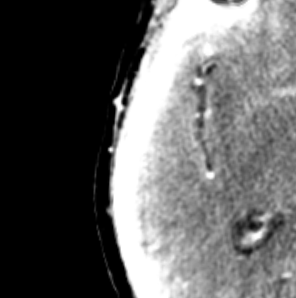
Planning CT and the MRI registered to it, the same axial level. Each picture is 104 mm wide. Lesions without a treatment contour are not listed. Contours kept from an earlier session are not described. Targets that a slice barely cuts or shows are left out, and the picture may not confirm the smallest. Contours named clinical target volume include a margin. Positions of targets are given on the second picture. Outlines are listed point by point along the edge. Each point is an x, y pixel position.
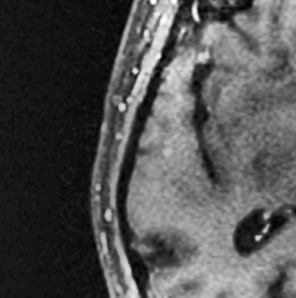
- A metastasis in the right temporal lobe, 3 mm: outline (168, 148) (171, 150) (171, 154) (169, 156) (165, 156) (164, 155) (164, 150).